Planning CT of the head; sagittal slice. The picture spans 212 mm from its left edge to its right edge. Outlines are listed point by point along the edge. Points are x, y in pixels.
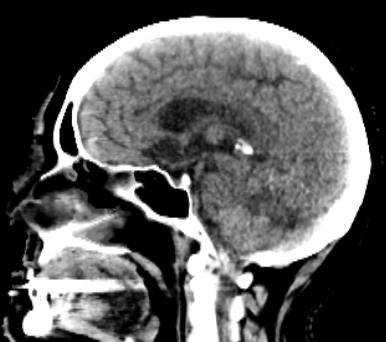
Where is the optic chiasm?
outline 177,161 183,161 184,165 181,165 178,169 171,171 170,165
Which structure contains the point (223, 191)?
The brainstem.
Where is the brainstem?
outline 226,154 248,156 251,166 245,175 245,209 248,216 242,238 230,238 222,234 220,229 226,226 215,220 202,204 202,179 215,169 214,162 208,156